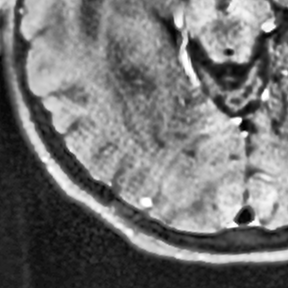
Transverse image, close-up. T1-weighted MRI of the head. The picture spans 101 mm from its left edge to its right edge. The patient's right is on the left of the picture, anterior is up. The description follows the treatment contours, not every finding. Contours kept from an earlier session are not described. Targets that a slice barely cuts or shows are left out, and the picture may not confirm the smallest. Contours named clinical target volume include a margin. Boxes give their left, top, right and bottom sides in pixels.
- A metastasis in the right occipital lobe measures 5 mm; position: box left=141, top=198, right=152, bottom=207.